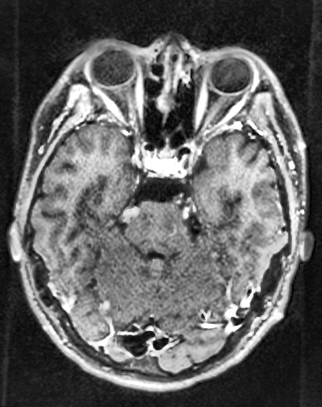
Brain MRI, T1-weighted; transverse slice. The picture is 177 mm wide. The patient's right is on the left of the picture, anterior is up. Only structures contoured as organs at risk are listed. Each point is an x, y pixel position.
Position of the right lens: (103, 55). Brainstem: (156, 224). Position of the left eye: (228, 72). Position of the right eye: (112, 67). Position of the left lens: (224, 58).